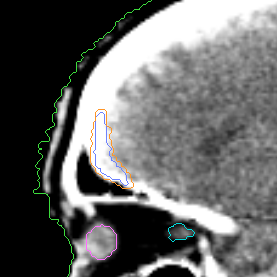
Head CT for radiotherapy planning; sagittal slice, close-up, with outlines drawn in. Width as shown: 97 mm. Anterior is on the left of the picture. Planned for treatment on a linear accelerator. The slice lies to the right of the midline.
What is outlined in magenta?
The right eye.
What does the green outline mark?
The external contour of the head.
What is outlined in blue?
The gross tumor volume (GTV) of a metastasis in the right frontal lobe.
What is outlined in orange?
The planning target volume (PTV).
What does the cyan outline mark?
The right optic nerve.